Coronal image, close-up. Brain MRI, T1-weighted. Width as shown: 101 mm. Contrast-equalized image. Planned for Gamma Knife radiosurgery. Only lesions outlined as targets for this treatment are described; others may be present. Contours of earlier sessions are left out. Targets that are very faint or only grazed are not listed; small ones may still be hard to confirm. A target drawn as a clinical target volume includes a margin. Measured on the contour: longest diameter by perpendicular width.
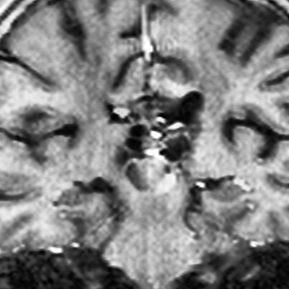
- A tumor measures 23 x 22 mm.